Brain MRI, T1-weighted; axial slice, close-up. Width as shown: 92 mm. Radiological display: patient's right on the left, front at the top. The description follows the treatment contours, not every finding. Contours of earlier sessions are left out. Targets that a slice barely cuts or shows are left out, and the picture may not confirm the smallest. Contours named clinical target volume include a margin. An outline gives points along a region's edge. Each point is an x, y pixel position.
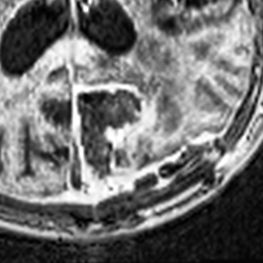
A clinical target volume around a surgical cavity in the left parieto-occipital region measures 44 x 39 mm; position: outline (76, 82) (135, 84) (168, 109) (141, 152) (141, 184) (131, 194) (97, 200) (79, 185) (70, 143).